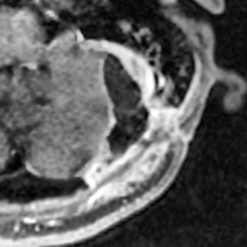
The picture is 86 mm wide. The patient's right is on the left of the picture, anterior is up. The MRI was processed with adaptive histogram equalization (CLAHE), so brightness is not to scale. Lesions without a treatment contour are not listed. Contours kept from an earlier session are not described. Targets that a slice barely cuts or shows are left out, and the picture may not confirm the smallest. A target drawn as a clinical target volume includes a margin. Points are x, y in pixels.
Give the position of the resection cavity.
There is a surgical cavity in the left cerebellar hemisphere, 44 x 22 mm, at (126, 80).
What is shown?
Axial image, close-up. Planning MRI of the brain.